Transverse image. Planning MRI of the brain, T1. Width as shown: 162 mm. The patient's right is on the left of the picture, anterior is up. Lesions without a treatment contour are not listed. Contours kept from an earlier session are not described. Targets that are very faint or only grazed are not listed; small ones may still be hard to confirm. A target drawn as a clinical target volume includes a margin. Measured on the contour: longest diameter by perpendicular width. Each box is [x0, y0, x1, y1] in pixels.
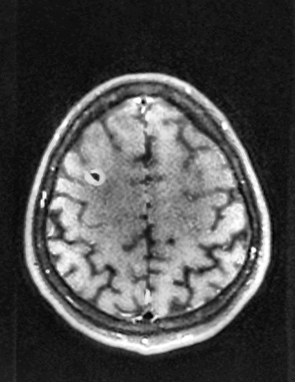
There is a metastasis in the right frontal lobe, 12 x 9 mm, at box [84, 171, 105, 187].